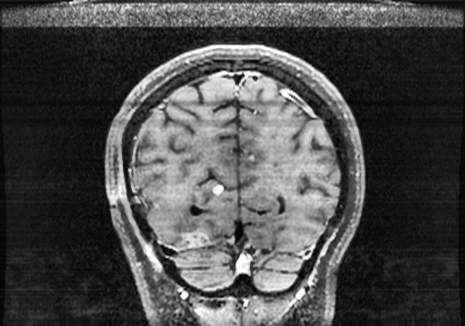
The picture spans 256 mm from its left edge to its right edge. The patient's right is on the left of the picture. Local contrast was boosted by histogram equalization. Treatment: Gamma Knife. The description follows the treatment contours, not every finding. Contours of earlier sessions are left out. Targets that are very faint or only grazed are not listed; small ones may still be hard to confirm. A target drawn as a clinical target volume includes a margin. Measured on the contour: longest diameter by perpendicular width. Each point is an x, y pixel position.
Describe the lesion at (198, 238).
A resection cavity of 19 x 12 mm lies on the right.
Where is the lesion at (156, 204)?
A metastasis of 4 mm lies in the right temporo-occipital region.
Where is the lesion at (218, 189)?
A metastasis in the right parieto-occipital region measures 6 mm.
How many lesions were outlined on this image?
Four.